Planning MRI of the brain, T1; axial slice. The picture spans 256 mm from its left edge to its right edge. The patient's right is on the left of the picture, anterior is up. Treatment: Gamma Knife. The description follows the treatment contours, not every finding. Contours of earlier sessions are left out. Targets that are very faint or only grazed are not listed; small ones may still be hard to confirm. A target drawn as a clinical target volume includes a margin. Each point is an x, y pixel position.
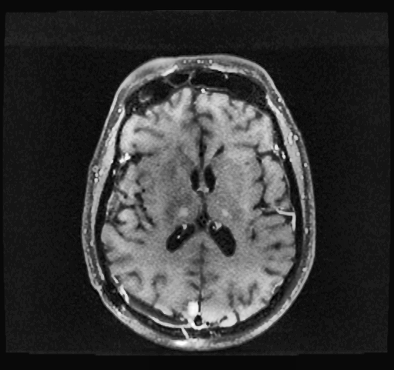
- There is a metastasis in the right deep gray matter region, 6 mm, at (183, 212).
- A metastasis in the right parieto-occipital region measures 10 x 8 mm; position: (193, 306).
- A metastasis in the left deep gray matter region, 2 mm: (217, 202).
- There is a metastasis in the left deep gray matter region, 4 mm, at (225, 213).